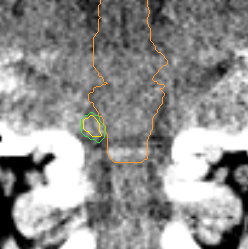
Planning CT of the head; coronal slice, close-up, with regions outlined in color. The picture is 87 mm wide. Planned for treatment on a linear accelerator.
{"yellow": "the gross tumor volume (GTV) of a metastasis in the right cerebellopontine region", "green": "the planning target volume (PTV)", "orange": "the brainstem"}